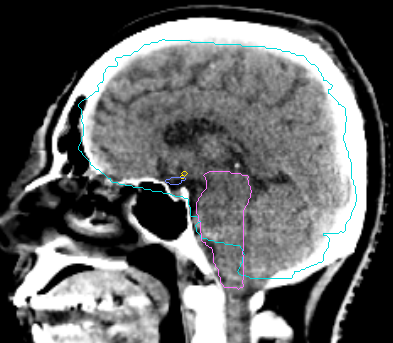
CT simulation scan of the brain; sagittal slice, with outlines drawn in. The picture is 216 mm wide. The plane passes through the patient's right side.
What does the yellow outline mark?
The right optic tract.
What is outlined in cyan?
The brain.
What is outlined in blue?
The optic chiasm.
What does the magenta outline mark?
The brainstem.